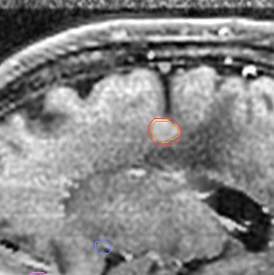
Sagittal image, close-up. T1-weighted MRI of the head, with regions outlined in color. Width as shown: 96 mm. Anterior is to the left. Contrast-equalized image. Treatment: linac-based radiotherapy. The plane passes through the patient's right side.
- Orange: the gross tumor volume (GTV) of a metastasis in the right frontal lobe.
- Green: the combined planning target volume of several targets.
- Blue: the planning target volume (PTV).
- Red: the planning target volume (PTV).
- Magenta: the right optic nerve.